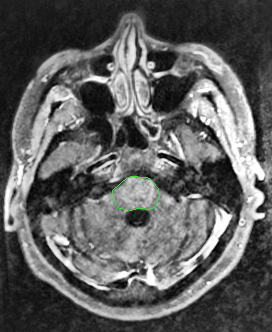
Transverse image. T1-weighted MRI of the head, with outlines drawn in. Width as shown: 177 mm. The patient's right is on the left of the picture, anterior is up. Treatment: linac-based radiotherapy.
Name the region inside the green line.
The brainstem.